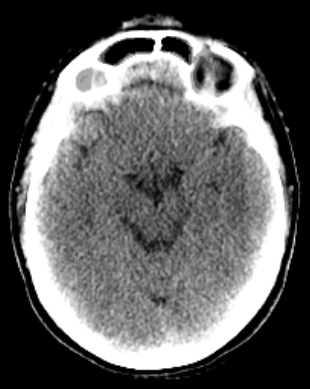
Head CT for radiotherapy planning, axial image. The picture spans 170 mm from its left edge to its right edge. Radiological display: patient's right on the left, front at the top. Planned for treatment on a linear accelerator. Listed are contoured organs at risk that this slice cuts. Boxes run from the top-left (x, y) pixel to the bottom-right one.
- Position of the brainstem: box (123, 185) to (186, 242).